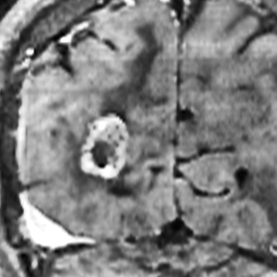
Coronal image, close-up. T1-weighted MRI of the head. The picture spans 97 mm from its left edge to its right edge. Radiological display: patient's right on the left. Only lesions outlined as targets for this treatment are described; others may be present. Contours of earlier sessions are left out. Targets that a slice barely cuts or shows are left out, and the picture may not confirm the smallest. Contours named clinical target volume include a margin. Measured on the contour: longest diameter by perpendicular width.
There is a metastasis in the right parieto-occipital region, 22 x 18 mm.